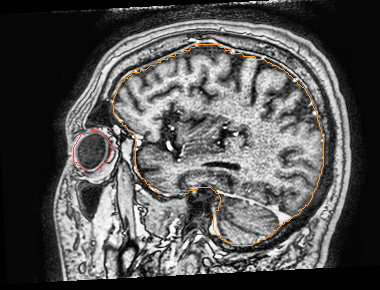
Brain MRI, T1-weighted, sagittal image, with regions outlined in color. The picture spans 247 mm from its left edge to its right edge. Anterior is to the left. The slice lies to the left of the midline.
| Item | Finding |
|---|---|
| Red | the left eye |
| Orange | the brain |